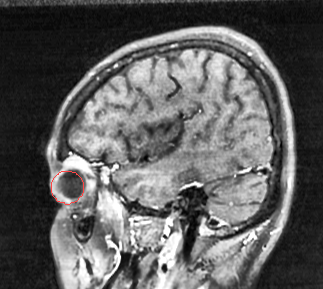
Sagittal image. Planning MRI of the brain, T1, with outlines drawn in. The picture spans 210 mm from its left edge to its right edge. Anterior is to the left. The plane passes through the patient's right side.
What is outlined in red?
The right eye.